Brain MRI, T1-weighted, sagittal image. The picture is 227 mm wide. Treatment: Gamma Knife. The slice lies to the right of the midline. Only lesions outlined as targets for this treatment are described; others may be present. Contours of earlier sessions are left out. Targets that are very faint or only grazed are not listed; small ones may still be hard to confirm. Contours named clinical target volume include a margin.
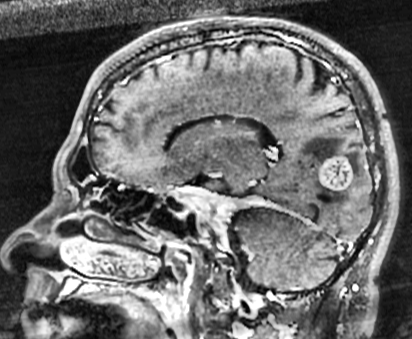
- In the right parieto-occipital region, a metastasis of 20 x 18 mm.